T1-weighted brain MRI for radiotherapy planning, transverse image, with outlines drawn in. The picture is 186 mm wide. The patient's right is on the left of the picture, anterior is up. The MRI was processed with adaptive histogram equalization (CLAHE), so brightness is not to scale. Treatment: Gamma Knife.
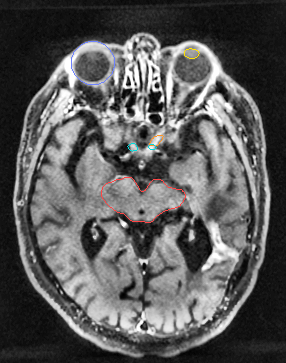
{"orange": "the left optic nerve", "yellow": "the left lens", "red": "the brainstem", "cyan": "the optic chiasm", "blue": "the right eye"}